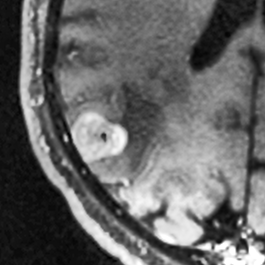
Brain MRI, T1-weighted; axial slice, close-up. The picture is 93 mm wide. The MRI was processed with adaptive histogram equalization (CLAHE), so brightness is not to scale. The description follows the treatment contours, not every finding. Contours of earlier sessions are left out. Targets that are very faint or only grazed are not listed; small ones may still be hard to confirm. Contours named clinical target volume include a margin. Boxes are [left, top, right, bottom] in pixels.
There is a metastasis in the right parietal lobe, 20 x 19 mm, at box [72, 112, 130, 165].